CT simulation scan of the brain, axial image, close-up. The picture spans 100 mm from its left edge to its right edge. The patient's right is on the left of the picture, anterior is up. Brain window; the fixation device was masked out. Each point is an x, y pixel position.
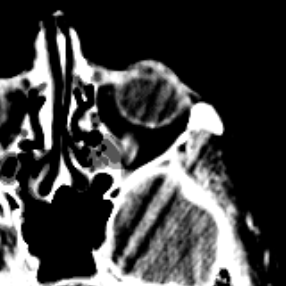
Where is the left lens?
(151, 76)
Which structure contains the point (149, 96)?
The left eye.
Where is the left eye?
(149, 96)